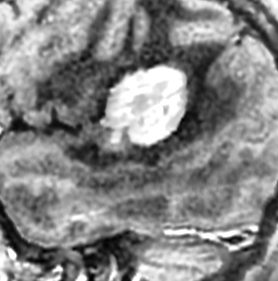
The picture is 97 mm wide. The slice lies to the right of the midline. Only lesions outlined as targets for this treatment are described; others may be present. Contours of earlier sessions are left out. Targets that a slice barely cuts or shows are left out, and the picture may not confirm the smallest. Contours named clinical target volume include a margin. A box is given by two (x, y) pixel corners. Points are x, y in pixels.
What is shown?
Brain MRI, T1-weighted, sagittal image, close-up.
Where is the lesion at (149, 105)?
A metastasis of 35 x 26 mm lies on the right.